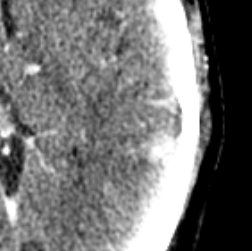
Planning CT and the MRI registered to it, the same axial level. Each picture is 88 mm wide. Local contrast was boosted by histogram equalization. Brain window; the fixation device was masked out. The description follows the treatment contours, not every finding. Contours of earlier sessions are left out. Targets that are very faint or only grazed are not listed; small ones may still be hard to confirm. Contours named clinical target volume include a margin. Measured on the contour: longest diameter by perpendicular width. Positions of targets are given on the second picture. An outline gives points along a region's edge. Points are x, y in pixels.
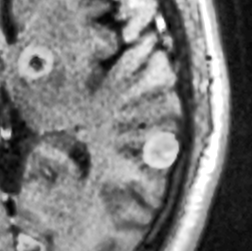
A metastasis in the left posterior temporal lobe, 14 x 12 mm: outline 155,132 172,133 178,143 175,160 166,168 154,168 144,160 146,141.